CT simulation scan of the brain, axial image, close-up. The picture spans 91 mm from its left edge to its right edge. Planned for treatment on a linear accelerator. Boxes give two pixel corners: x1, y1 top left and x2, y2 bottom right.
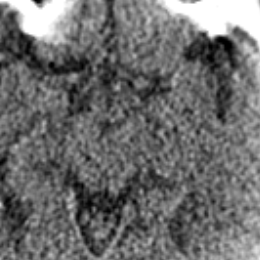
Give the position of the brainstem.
box x1=42 y1=105 x2=164 y2=191